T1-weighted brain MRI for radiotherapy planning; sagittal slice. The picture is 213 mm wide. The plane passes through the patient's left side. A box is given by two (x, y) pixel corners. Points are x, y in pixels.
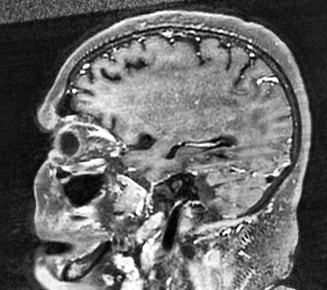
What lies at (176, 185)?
The left cochlea.
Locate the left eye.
box (55, 132)-(84, 163)
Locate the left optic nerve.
box (85, 141)-(101, 149)